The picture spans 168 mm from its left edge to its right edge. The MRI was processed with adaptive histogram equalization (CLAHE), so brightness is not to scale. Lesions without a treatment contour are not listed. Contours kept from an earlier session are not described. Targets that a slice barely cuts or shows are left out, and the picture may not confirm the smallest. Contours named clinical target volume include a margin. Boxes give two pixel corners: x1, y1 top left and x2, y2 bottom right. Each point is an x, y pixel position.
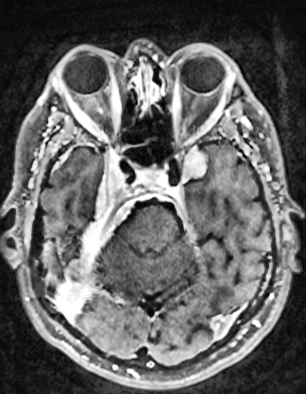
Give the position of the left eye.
box x1=178 y1=53 x2=227 y2=95
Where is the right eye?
box x1=64 y1=50 x2=111 y2=98
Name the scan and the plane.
Axial image. Planning MRI of the brain, T1.
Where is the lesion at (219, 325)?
A metastasis on the left measures 16 x 11 mm.